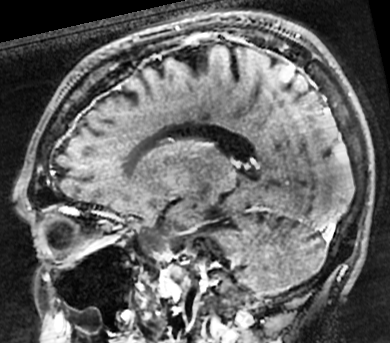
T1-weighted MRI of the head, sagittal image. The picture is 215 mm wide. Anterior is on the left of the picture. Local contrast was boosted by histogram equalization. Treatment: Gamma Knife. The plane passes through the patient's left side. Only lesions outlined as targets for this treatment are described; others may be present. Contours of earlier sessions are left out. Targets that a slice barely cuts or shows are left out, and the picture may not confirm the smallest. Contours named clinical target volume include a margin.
- A metastasis of 3 mm lies in the left thalamus.
- A metastasis in the left parietal lobe measures 11 x 8 mm.
- There is a metastasis in the left occipital lobe, 10 x 9 mm.